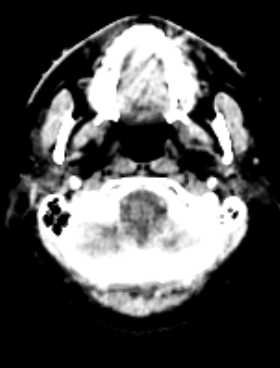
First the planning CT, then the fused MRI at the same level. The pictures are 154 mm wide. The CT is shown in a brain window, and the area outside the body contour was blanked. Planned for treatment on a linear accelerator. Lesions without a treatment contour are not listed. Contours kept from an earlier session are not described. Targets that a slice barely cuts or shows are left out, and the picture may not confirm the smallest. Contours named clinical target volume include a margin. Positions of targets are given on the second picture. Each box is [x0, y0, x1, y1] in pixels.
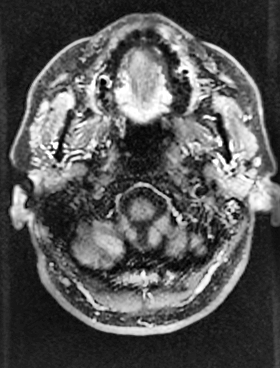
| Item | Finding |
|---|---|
| Target | metastasis in the right cerebellar hemisphere, 18 x 9 mm, box [96, 231, 124, 254] |